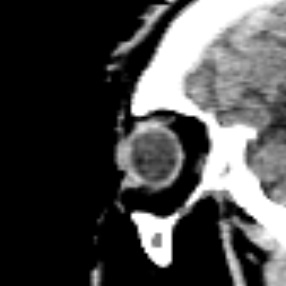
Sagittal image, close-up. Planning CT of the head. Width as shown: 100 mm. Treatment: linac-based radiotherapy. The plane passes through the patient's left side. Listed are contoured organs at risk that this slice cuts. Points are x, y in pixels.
Left eye: (152, 155).